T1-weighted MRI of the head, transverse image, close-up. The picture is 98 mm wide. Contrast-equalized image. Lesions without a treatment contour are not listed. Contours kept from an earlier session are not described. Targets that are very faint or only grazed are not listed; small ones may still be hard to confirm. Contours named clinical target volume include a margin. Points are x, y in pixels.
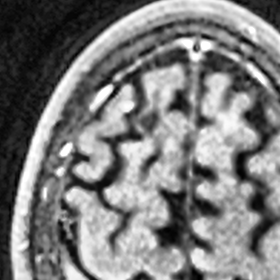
A metastasis in the right frontal lobe, 6 mm: (126, 107).